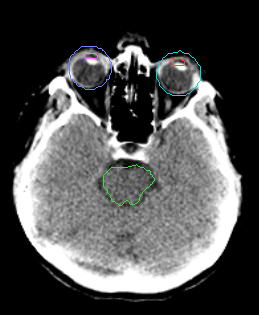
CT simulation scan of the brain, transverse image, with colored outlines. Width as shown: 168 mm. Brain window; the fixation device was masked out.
- Cyan: the left eye.
- Red: the left lens.
- Magenta: the right lens.
- Green: the brainstem.
- Blue: the right eye.